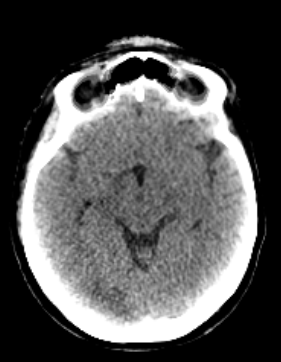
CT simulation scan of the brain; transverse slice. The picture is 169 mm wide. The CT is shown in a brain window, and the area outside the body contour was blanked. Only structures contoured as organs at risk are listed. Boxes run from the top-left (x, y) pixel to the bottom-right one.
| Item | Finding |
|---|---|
| Brainstem | box (103, 184) to (184, 233) |